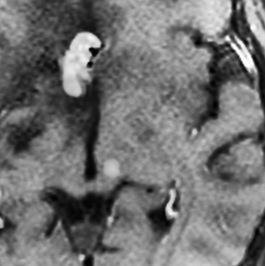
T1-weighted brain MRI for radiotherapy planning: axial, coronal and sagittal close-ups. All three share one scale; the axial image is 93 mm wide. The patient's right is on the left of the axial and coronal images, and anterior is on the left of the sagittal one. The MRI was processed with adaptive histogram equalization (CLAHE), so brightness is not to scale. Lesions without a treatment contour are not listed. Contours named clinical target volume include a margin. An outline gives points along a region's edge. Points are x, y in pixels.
Axial: 5 mm across and 6 mm from front to back, outline 108,159 119,161 116,177 104,172.
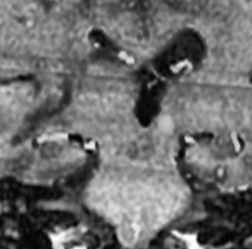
Coronal: 5 mm wide and 4 mm high.
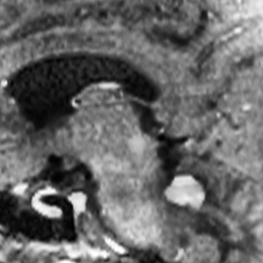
Sagittal: 6 mm from front to back and 4 mm high.
The metastasis on the left measures 5 mm from side to side, 6 mm from front to back and 4 mm in height, with a volume of 0.07 mL. The brainstem is 2 mm away.